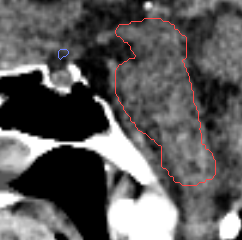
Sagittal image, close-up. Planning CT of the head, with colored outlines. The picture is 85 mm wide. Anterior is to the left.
- Red: the brainstem.
- Blue: the optic chiasm.